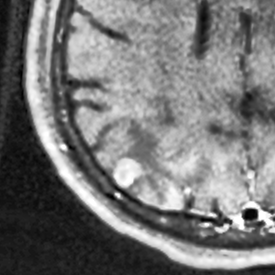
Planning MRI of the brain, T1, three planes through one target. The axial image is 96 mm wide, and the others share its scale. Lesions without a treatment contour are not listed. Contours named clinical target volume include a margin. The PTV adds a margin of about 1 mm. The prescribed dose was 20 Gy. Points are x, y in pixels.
Axial: 12 mm across and 11 mm from front to back, (129, 172).
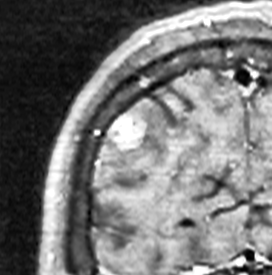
Coronal: 11 mm wide and 13 mm high, (129, 145).
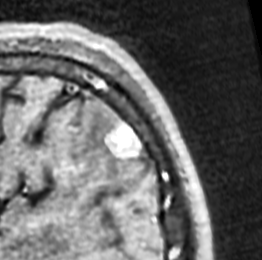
Sagittal: 13 mm from front to back and 14 mm high, (125, 155).
Findings: Target: a metastasis in the right parietal lobe, 14 x 14 x 14 mm (transverse, anteroposterior, craniocaudal), 0.83 mL.